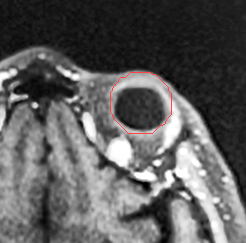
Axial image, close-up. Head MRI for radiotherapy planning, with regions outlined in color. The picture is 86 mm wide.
- Red: the left eye.